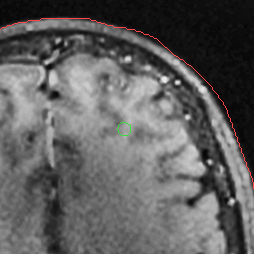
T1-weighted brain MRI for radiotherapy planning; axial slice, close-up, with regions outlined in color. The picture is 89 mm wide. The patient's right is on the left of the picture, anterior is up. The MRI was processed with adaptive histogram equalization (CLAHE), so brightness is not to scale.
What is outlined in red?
The external contour of the head.
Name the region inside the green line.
The prescription isodose surface of an earlier Gamma Knife session (20 Gy, 75% line).